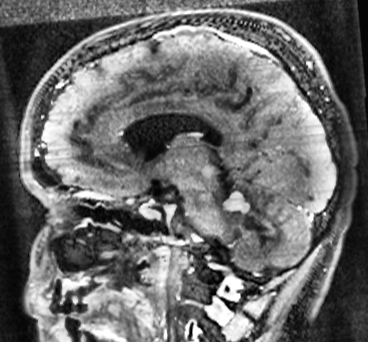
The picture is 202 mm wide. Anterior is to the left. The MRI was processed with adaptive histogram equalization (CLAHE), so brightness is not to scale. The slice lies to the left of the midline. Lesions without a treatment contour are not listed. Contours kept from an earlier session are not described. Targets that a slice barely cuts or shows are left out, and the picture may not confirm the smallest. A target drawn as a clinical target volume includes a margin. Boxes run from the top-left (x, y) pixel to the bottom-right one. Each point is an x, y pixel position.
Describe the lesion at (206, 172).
There is a metastasis on the left, 6 mm.
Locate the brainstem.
box (172, 178) to (235, 242)
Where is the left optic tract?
box (159, 183) to (167, 187)
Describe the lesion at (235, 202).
There is a metastasis in the left cerebellar hemisphere, 15 x 12 mm.